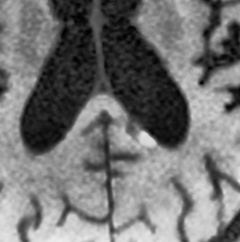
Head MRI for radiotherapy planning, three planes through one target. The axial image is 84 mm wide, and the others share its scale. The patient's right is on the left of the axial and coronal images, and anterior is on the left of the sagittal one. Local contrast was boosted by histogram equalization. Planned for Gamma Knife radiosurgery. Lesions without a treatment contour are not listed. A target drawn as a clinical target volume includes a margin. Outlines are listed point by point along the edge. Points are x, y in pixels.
Axial: 7 mm across and 6 mm from front to back.
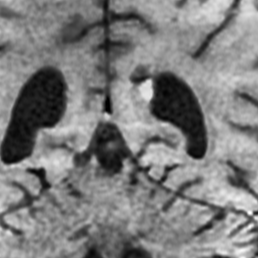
Coronal: 6 mm wide and 6 mm high, outline 146,81 157,81 159,84 156,98 143,96 141,85.
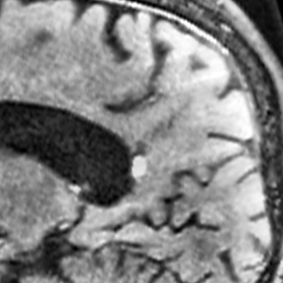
Sagittal: 6 mm from front to back and 7 mm high, outline 132,158 144,160 141,174 132,177 126,174 127,162.
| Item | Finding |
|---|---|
| Target | tumor in the left parietal lobe, 7 x 7 x 8 mm, 0.13 mL |